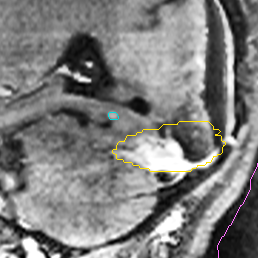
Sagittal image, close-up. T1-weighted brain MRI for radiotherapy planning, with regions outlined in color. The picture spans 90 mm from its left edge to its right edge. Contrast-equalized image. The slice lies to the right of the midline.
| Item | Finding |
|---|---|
| Cyan | the gross tumor volume (GTV) of a metastasis in the right temporo-occipital region |
| Yellow | the target contour of a surgical cavity on the right |
| Magenta | the external contour of the head |